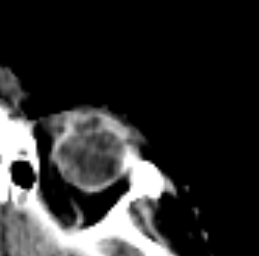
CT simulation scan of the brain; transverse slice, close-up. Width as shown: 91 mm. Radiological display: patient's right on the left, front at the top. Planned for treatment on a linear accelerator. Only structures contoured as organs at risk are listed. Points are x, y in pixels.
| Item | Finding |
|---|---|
| Left eye | (91, 152) |